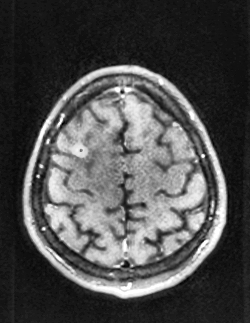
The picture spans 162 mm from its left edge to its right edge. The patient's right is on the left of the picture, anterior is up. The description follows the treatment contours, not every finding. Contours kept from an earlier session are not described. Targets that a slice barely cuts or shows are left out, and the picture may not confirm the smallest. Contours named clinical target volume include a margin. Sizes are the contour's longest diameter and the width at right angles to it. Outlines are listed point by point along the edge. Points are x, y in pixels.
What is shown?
Axial image. Planning MRI of the brain, T1.
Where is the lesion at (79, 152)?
A metastasis in the right frontal lobe measures 9 x 8 mm.